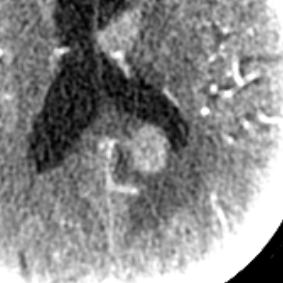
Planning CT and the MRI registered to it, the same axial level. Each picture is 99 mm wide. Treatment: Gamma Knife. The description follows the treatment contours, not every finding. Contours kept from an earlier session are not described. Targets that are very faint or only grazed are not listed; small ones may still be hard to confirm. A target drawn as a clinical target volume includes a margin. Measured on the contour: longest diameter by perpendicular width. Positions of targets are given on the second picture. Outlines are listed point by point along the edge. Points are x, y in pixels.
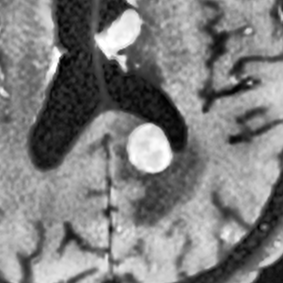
A tumor in or next to the ventricles, 15 x 10 mm: outline (113, 40) (128, 40) (132, 44) (117, 52) (118, 54) (125, 54) (124, 66) (115, 59) (110, 62) (100, 48) (104, 43); outline (128, 10) (135, 10) (140, 15) (142, 22) (138, 37) (102, 37) (110, 23). A tumor in or next to the ventricles, 18 x 16 mm: outline (143, 124) (162, 130) (174, 156) (167, 169) (155, 175) (138, 170) (125, 149) (128, 137).